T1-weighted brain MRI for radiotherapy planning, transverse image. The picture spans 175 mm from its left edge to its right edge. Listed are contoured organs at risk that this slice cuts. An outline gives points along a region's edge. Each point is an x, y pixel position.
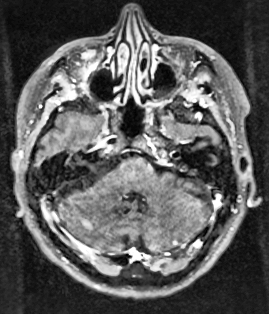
The brainstem is at outline 122,159 145,159 149,162 154,178 149,191 142,194 133,191 122,194 118,191 111,170.